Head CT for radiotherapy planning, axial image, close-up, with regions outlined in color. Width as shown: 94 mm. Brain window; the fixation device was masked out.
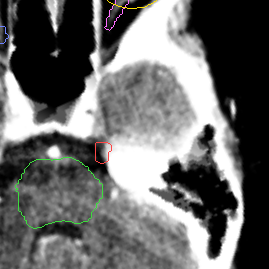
- Red: the left trigeminal nerve.
- Magenta: the left optic nerve.
- Blue: the right optic nerve.
- Yellow: the left eye.
- Green: the brainstem.